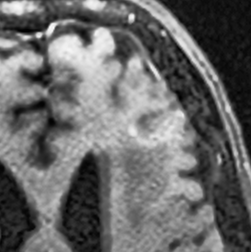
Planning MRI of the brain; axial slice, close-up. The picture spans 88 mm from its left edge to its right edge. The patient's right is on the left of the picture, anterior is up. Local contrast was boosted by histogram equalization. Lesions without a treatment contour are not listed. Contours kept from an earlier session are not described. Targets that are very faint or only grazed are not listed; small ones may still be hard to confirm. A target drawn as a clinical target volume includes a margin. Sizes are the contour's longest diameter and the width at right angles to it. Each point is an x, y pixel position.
A metastasis in the left frontal lobe measures 3 mm; position: (132, 134).